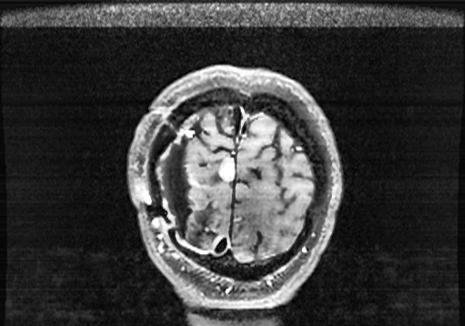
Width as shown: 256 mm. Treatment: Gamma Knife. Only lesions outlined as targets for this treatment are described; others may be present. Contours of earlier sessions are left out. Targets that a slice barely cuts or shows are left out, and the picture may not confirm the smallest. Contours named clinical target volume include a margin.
T1-weighted MRI of the head, coronal image. On the right, a surgical cavity of 23 x 16 mm. In the right parieto-occipital region, a metastasis of 14 x 10 mm.